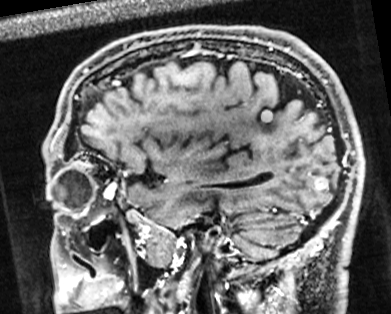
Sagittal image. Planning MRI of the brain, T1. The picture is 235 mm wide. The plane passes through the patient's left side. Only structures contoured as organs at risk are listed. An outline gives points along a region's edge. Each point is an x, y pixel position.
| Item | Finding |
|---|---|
| Left lens | outline 64,175 71,175 71,186 65,190 58,190 57,178 |
| Left eye | outline 67,164 83,166 96,181 96,195 86,208 67,212 50,197 52,176 |